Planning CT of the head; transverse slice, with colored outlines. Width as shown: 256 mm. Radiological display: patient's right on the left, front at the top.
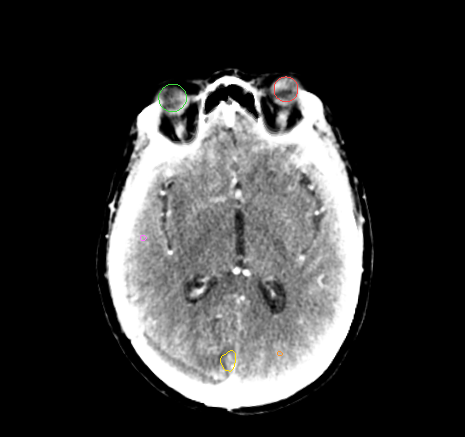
{"magenta": "the gross tumor volume (GTV) of a metastasis in the right temporal lobe", "yellow": "the gross tumor volume (GTV) of a metastasis in the right parieto-occipital region", "orange": "the gross tumor volume (GTV) of a metastasis in the left parieto-occipital region", "red": "the left eye", "green": "the right eye"}